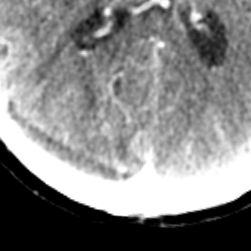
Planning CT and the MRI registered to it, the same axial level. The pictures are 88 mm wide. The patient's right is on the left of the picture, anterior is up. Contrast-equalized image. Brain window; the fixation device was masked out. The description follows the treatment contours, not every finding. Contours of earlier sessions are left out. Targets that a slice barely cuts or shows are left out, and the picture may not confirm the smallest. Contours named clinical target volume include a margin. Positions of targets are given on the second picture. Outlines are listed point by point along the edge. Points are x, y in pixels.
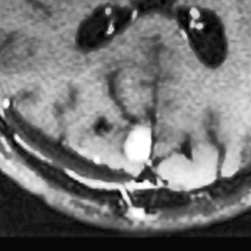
Findings: A metastasis in the right parieto-occipital region measures 13 x 9 mm; position: outline 137,127 151,132 151,155 148,161 130,164 124,145.